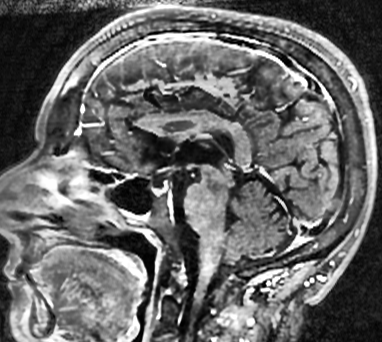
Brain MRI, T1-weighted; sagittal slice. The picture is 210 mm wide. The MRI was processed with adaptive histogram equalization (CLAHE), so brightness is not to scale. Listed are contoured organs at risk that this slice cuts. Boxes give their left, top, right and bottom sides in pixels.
- Position of the brainstem: box left=183, top=161, right=234, bottom=270.